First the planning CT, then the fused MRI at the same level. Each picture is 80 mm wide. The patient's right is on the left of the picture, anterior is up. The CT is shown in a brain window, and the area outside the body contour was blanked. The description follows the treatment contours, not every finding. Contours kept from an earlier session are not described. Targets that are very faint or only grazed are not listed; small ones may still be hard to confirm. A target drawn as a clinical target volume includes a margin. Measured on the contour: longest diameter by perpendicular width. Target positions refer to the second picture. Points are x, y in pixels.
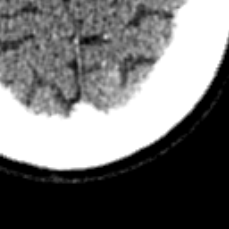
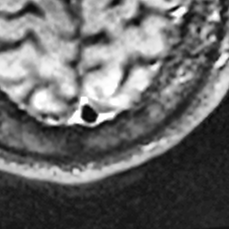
- A metastasis in the left parietal lobe measures 10 x 7 mm; position: (111, 86).